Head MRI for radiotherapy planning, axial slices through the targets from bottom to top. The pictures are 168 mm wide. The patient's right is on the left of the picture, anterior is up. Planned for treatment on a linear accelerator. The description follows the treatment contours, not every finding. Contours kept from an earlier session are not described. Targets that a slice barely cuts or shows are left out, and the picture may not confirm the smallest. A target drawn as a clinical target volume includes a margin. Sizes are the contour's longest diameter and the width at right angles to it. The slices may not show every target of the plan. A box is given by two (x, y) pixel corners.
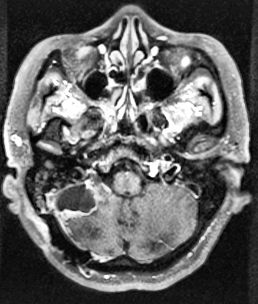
A clinical target volume around a surgical cavity in the right cerebellar hemisphere measures 41 x 38 mm.
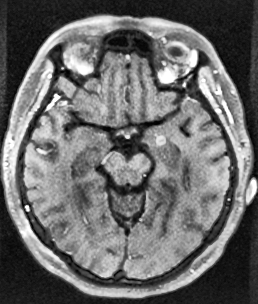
A metastasis in the left temporal lobe measures 6 mm.
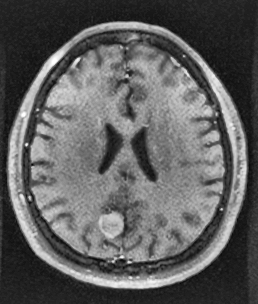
There is a metastasis on the right, 20 x 18 mm, at box (98, 210)-(124, 239).
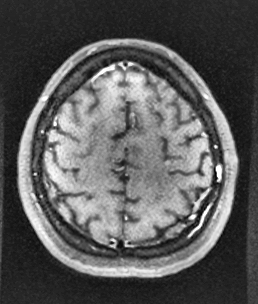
A metastasis in the left frontal lobe measures 4 mm; position: box (165, 158)-(170, 163).
The plan has four targets with a total volume of 14.5 mL. The largest is the clinical target volume around a surgical cavity in the right cerebellar hemisphere, 11.9 mL.